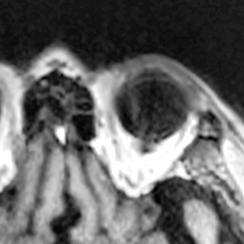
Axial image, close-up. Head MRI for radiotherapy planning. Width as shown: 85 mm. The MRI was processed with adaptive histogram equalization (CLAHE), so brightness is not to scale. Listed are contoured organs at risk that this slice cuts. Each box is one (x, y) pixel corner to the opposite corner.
Findings: The left lens is at box (134, 70) to (162, 83). Position of the left eye: box (113, 65) to (187, 142).